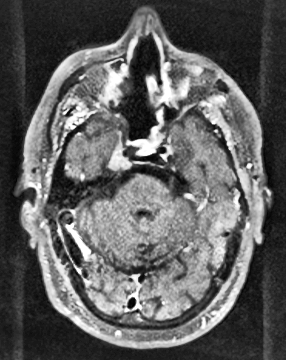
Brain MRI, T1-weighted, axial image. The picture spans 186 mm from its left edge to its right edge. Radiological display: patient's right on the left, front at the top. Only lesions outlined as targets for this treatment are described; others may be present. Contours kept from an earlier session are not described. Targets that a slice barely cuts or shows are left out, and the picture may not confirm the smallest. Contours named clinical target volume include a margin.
Findings: A tumor at the right skull base measures 18 x 16 mm.
Impression: Tumor at the right skull base.